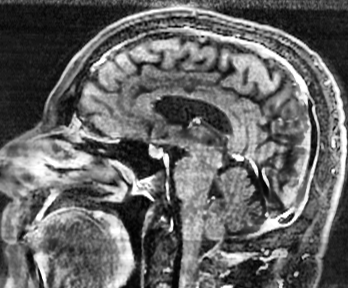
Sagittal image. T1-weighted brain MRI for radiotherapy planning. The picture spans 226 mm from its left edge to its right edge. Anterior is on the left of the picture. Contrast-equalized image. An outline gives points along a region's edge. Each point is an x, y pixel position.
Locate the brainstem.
outline 180,145 219,152 225,165 211,184 199,245 180,231 184,210 174,189 174,172 183,157